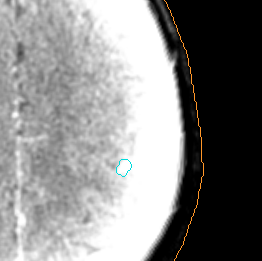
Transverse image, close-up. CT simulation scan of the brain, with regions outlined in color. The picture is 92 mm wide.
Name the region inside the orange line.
The external contour of the head.
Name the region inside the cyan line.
The gross tumor volume (GTV) of a metastasis in the left frontal lobe.